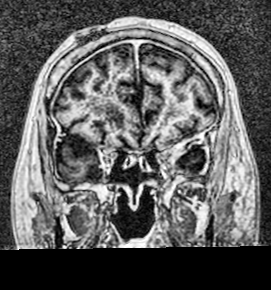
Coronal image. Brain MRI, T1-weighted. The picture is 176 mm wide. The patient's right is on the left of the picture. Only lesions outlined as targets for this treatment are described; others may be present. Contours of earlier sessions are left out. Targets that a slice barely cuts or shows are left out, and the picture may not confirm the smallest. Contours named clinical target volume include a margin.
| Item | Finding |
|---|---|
| Target | clinical target volume on the right, 47 x 33 mm |